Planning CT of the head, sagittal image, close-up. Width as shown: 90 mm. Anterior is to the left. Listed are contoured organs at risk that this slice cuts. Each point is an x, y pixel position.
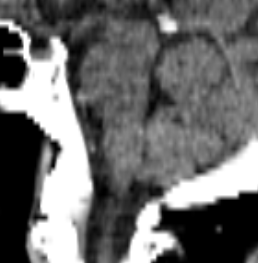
- Position of the brainstem: (116, 63).